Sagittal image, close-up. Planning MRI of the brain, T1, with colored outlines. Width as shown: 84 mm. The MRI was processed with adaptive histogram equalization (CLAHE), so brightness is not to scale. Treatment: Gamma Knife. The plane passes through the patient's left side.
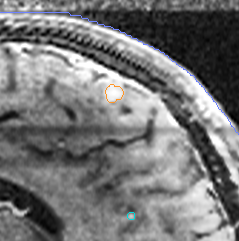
- Orange: the gross tumor volume (GTV) of a metastasis in the left frontoparietal region.
- Cyan: the gross tumor volume (GTV) of a metastasis in the left parietal lobe.
- Blue: the external contour of the head.